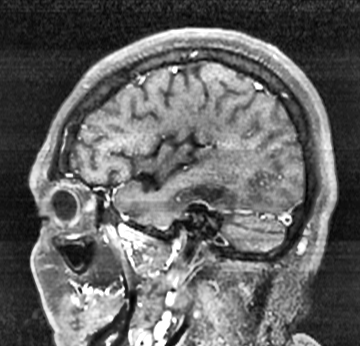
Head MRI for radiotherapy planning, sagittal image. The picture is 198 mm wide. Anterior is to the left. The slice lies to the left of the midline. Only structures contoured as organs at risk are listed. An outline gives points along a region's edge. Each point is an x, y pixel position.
Position of the left eye: outline 58,187 72,188 81,198 81,212 72,221 57,221 48,212 48,196.